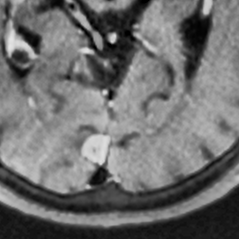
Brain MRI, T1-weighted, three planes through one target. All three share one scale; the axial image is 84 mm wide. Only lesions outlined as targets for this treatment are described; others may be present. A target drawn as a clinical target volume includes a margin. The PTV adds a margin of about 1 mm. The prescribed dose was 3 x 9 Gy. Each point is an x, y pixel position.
Axial: 10 mm across and 11 mm from front to back, (94, 148).
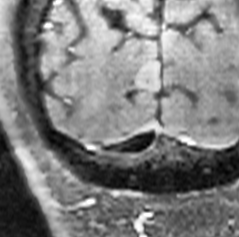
Coronal: 8 mm wide and 11 mm high, (148, 80).
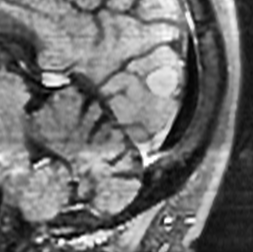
Sagittal: 11 mm from front to back and 11 mm high, (162, 84).
Target: a metastasis in the right occipital lobe, 10 x 11 x 11 mm (transverse, anteroposterior, craniocaudal), 0.49 mL.